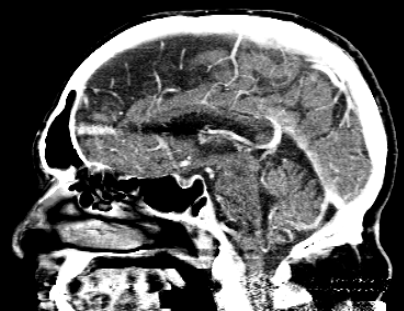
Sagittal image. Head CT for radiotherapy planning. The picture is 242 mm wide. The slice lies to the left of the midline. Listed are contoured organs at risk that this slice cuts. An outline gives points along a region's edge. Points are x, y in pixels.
- The optic chiasm is at outline 188,167 190,167 190,169 188,171 185,171 182,175 178,175 180,171 182,171 183,169 186,169.
- Brainstem: outline 232,155 250,155 261,167 257,181 257,204 265,223 261,254 246,253 239,228 226,214 217,194 215,177 221,172 214,160.